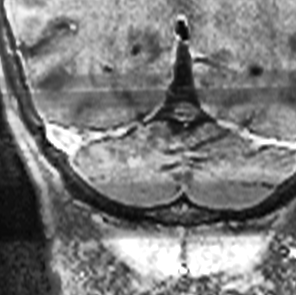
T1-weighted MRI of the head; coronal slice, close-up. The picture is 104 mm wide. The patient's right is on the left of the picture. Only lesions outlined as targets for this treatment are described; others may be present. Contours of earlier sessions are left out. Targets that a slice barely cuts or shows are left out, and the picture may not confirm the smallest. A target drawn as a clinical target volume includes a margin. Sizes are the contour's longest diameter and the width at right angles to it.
There is a metastasis in the right cerebellar hemisphere, 4 mm. A metastasis of 6 x 5 mm lies in the right cerebellar hemisphere.